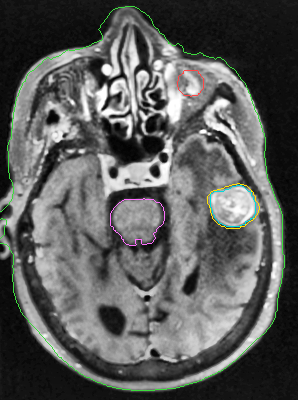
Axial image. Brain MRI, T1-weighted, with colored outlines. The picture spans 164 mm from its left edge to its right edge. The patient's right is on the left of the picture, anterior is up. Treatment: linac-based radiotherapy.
- Cyan: the gross tumor volume (GTV) of a metastasis in the left temporal lobe.
- Yellow: the planning target volume (PTV).
- Red: the left eye.
- Magenta: the brainstem.
- Green: the external contour of the head.